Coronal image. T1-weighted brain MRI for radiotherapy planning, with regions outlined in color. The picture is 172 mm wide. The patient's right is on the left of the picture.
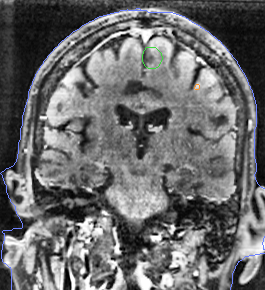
{"orange": "the gross tumor volume (GTV) of a metastasis in the left precentral gyrus", "green": "the prescription isodose surface of an earlier Gamma Knife session (18 Gy, 50% line)", "blue": "the external contour of the head"}